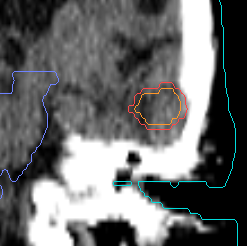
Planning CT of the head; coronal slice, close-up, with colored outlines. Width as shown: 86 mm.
- Orange: the gross tumor volume (GTV) of a metastasis in the left temporal lobe.
- Red: the planning target volume (PTV).
- Blue: the brainstem.
- Cyan: the external contour of the head.